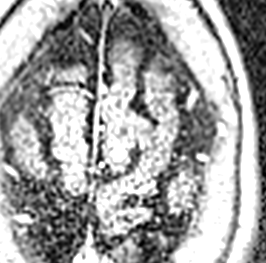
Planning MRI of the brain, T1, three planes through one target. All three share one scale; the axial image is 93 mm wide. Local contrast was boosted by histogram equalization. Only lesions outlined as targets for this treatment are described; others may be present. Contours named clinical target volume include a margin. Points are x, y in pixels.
Axial: 6 mm across and 6 mm from front to back, (118, 154).
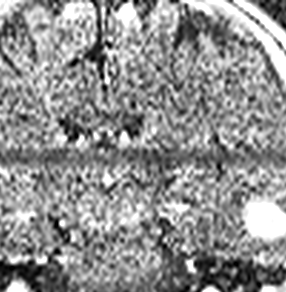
Coronal: 6 mm wide and 8 mm high, (127, 13).
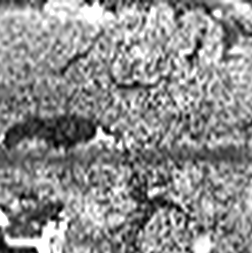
Sagittal: 6 mm from front to back and 8 mm high, (92, 13).
Target: a metastasis, 6 x 6 x 8 mm (transverse, anteroposterior, craniocaudal), 0.13 mL.